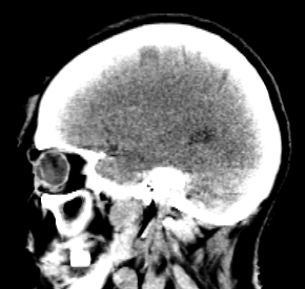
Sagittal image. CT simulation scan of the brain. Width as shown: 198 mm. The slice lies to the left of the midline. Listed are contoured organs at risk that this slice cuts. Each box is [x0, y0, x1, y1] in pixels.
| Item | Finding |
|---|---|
| Left cochlea | box [156, 175, 163, 184] |
| Left eye | box [34, 152, 68, 187] |
| Left lens | box [36, 162, 43, 178] |